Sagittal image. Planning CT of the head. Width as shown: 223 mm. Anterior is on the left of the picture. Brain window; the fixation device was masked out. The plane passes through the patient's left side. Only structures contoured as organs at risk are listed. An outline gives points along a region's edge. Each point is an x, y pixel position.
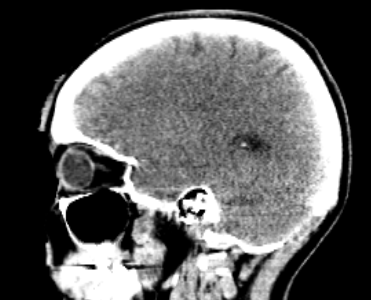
Findings: Position of the left optic nerve: outline 100,165 107,166 107,171 98,170 97,166. Left eye: outline 72,151 87,155 94,166 91,184 82,190 68,190 54,175 60,157.